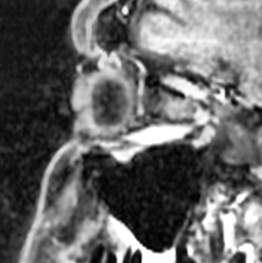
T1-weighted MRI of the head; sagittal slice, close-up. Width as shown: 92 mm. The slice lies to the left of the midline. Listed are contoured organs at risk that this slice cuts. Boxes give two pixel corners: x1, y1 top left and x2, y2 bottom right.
The left eye is at box x1=79 y1=65 x2=137 y2=125.